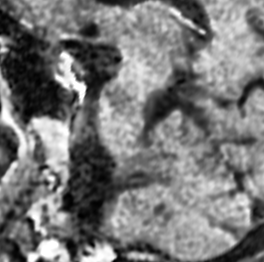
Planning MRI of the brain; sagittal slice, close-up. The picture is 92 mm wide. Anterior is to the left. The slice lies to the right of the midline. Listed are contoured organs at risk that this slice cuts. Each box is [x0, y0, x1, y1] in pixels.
Right optic tract: box [95, 33, 109, 42]. Brainstem: box [95, 42, 172, 180].